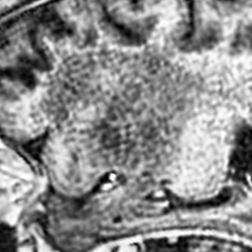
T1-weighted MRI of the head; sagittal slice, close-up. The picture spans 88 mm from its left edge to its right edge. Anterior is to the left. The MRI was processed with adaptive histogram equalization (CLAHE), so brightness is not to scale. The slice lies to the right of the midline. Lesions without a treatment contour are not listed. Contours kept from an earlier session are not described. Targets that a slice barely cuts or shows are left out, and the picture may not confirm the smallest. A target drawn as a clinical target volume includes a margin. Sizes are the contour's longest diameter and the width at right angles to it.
{"target": "clinical target volume on the right, 64 x 50 mm"}